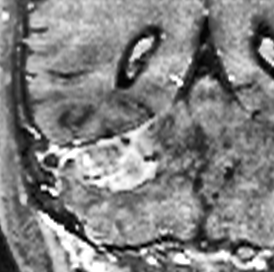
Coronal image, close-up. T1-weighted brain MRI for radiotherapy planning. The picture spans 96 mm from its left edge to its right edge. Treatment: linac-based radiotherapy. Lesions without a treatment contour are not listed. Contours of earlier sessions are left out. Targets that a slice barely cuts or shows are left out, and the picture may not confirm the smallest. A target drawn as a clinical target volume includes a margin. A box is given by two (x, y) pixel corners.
- A clinical target volume in the right posterior fossa, 38 x 24 mm: box (66, 116)-(163, 191).